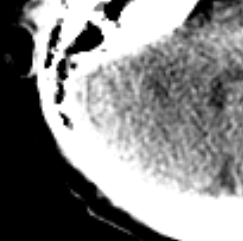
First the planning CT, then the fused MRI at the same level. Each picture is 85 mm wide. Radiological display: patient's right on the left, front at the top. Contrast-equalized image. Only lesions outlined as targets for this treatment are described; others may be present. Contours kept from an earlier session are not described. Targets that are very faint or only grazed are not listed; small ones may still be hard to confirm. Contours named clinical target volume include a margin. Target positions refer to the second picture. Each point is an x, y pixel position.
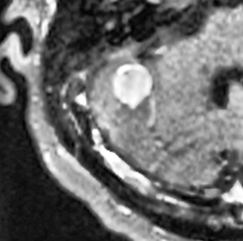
Findings: There is a metastasis in the right cerebellar hemisphere, 16 x 15 mm, at (129, 79).